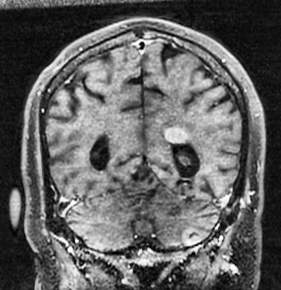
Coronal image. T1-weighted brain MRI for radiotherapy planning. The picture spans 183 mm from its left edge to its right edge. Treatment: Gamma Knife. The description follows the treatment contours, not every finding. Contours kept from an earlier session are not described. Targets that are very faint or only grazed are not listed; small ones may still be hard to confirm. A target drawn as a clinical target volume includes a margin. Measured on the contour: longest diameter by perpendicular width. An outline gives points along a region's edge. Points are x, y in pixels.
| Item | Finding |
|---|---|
| Target 1 | metastasis in the left parietal lobe, 17 x 13 mm, outline 174,124 186,129 189,134 189,138 185,140 186,143 172,143 164,137 165,129 |
| Target 2 | metastasis in the left cerebellar hemisphere, 14 x 7 mm, outline 188,228 196,229 200,235 182,235 181,233; outline 181,236 201,236 202,239 194,245 184,245 |